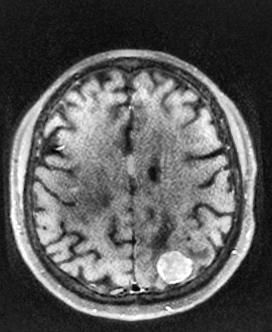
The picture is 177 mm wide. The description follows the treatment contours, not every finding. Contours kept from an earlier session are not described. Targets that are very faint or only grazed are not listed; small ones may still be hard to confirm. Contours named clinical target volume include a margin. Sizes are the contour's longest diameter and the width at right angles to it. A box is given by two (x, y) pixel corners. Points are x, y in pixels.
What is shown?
T1-weighted MRI of the head, transverse image.
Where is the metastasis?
A metastasis in the left precuneus, 22 x 21 mm: box (158, 251)-(190, 283).